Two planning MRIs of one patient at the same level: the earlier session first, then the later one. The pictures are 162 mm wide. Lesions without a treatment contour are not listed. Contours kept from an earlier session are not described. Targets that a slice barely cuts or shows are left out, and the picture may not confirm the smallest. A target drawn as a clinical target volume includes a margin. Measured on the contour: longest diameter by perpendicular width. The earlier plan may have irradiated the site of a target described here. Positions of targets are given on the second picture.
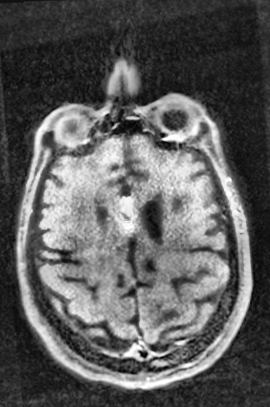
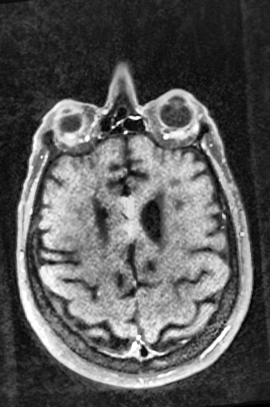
Findings: New target on the later scan: a metastasis in the right precentral gyrus, 4 mm. The earlier plan had no target at this site.